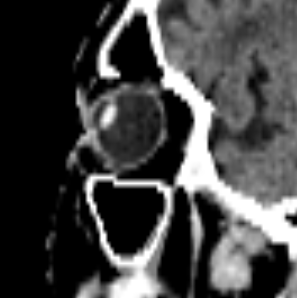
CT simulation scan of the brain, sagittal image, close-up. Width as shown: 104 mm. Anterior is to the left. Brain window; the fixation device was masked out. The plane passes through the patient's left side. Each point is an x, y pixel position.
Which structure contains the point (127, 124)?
The left eye.
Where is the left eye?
(127, 124)
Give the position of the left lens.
(108, 113)